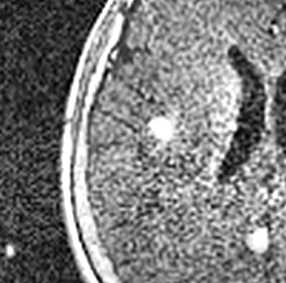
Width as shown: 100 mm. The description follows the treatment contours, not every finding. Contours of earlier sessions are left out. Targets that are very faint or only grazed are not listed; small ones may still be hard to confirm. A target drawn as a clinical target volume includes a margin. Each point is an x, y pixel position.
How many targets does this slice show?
Two.
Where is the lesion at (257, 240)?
There is a metastasis, 10 x 8 mm.
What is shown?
T1-weighted MRI of the head, transverse image, close-up.
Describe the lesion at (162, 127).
A metastasis on the right measures 11 x 10 mm.